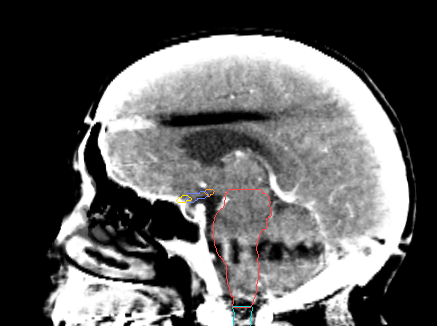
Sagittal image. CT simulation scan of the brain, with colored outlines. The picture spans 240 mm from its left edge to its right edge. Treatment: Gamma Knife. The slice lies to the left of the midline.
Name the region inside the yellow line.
The left optic nerve.
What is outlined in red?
The brainstem.
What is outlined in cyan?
The spinal cord.
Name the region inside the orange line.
The left optic tract.
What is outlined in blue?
The optic chiasm.